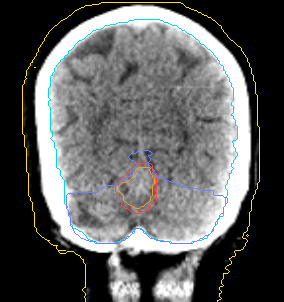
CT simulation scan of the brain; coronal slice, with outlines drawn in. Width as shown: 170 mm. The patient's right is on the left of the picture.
- Orange: the gross tumor volume (GTV) of a metastasis in the cerebellum.
- Red: the planning target volume (PTV).
- Yellow: the external contour of the head.
- Cyan: the brain.
- Blue: the posterior fossa.